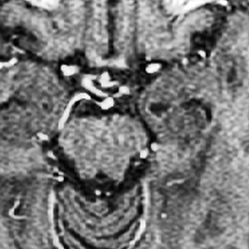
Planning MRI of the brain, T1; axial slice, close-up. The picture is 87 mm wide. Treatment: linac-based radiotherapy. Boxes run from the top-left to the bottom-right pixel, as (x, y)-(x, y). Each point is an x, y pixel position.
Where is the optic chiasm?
box (87, 64)-(131, 74)
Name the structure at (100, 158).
The brainstem.
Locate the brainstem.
box (56, 110)-(157, 183)